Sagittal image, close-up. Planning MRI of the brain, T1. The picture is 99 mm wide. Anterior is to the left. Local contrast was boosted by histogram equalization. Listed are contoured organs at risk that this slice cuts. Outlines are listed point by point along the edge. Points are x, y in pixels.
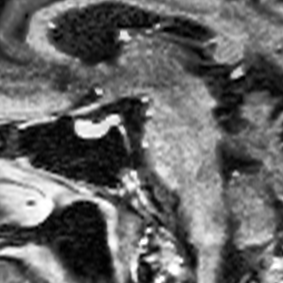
Position of the brainstem: outline (169, 79) (204, 79) (223, 98) (215, 118) (223, 124) (216, 169) (231, 193) (223, 244) (195, 243) (184, 224) (184, 205) (152, 169) (142, 131) (146, 110) (133, 88). The optic chiasm is at outline (94, 102) (100, 102) (101, 104) (97, 105) (87, 111) (82, 111) (80, 113) (77, 113) (79, 109) (82, 109) (89, 104) (92, 104).